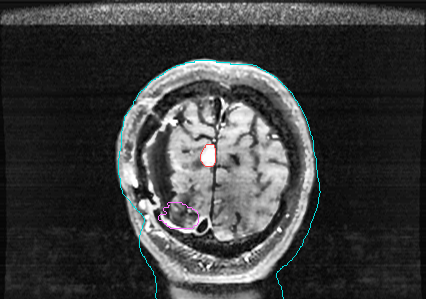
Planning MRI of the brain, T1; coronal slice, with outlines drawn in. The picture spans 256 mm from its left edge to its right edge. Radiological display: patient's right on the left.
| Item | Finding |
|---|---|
| Red | the gross tumor volume (GTV) of a metastasis in the right parieto-occipital region |
| Magenta | the target contour of a resection cavity on the right |
| Cyan | the external contour of the head |